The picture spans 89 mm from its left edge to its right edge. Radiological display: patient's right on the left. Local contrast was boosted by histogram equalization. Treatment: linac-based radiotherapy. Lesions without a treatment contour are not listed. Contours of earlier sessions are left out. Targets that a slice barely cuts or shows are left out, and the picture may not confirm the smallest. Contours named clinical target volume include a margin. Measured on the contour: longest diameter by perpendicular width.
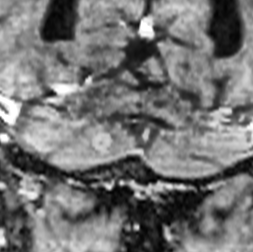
Findings: T1-weighted MRI of the head; coronal slice, close-up. A metastasis of 7 x 5 mm lies in the right cerebellar hemisphere.
Impression: Metastasis in the right cerebellar hemisphere.